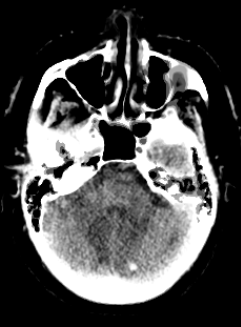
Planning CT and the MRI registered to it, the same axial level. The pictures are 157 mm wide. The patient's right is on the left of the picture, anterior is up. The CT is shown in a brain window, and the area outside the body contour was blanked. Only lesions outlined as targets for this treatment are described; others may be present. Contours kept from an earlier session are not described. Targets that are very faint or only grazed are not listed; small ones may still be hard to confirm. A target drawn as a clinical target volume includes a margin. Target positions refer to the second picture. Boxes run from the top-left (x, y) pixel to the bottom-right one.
The brainstem is at box (98, 173) to (141, 207).
Position of the right cochlea: box (66, 169) to (76, 177).
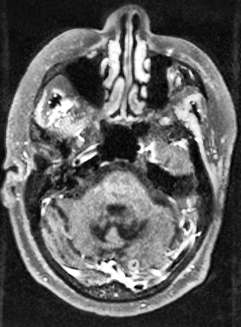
Findings: A metastasis along the left side of the tentorium, 9 mm: box (127, 260) to (140, 272).